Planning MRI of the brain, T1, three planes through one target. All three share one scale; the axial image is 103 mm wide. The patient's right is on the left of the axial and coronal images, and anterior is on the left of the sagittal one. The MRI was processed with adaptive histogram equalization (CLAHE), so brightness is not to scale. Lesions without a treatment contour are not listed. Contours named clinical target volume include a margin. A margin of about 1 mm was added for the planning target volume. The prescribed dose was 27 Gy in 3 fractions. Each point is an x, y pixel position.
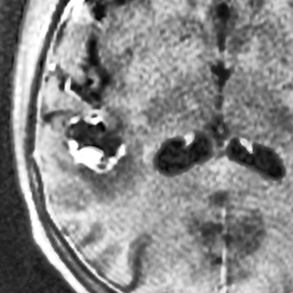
Axial: 21 mm across and 21 mm from front to back, (99, 147).
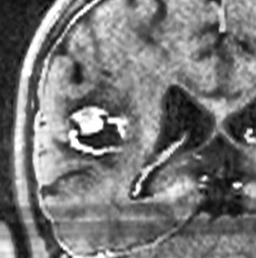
Coronal: 21 mm wide and 18 mm high, (92, 131).
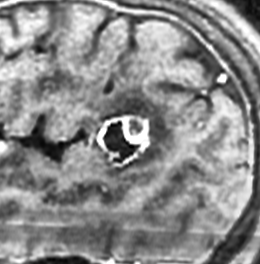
Sagittal: 21 mm from front to back and 18 mm high.
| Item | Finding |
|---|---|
| Target | metastasis in the right temporal lobe, 29 x 21 x 18 mm, 4.0 mL |